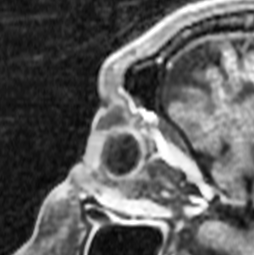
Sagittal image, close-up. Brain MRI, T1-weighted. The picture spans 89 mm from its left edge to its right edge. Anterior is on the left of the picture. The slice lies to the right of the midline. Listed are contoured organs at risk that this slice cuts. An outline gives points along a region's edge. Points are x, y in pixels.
{"right eye": "outline 118,124 138,129 155,151 150,183 130,197 97,192 81,167 88,138"}